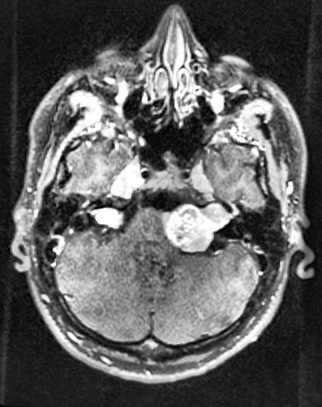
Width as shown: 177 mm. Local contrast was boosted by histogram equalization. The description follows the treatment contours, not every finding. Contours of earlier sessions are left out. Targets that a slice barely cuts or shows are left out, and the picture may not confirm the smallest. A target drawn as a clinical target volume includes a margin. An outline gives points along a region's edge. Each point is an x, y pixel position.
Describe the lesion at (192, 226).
A tumor of 39 x 28 mm lies on the left.
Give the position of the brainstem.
outline 151,205 158,206 163,214 163,230 172,248 169,256 122,248 122,237 136,214
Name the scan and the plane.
Axial image. Planning MRI of the brain, T1.
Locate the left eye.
outline 221,61 235,63 242,72 242,80 233,91 221,91 212,82 212,70